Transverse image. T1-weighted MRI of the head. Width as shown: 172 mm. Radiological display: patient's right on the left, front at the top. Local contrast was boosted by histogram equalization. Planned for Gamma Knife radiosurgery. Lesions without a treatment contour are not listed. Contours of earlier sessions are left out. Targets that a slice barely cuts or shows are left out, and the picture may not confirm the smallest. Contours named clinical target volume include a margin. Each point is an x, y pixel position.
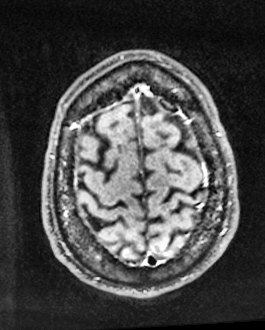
A metastasis in the left parietal lobe, 10 x 6 mm: (163, 246).